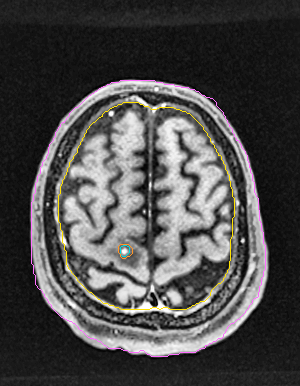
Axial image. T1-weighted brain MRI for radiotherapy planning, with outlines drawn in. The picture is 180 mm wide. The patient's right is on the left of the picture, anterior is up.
{"cyan": "the gross tumor volume (GTV) of a metastasis in the right frontal lobe", "orange": "the planning target volume (PTV)", "yellow": "the brain", "magenta": "the external contour of the head"}